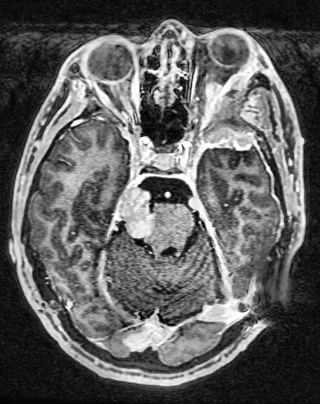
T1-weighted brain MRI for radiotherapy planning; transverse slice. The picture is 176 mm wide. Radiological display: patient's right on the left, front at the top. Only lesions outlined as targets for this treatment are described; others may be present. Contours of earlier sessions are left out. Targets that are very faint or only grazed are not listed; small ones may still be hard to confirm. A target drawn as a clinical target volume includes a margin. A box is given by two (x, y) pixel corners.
Findings: A tumor on the right measures 61 x 26 mm; position: box (113, 130)-(155, 239).
Impression: Tumor on the right.